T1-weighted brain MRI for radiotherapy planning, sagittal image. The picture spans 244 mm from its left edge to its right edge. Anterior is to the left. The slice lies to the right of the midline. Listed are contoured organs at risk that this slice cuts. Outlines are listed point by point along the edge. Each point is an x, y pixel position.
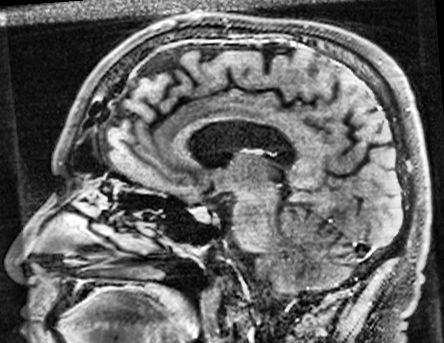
Findings: Position of the right optic tract: outline (217, 189) (220, 189) (220, 191) (218, 194) (215, 195) (215, 192). Optic chiasm: outline (214, 192) (217, 192) (216, 195) (209, 196) (206, 199) (195, 200) (199, 196) (207, 195) (208, 193) (213, 193).